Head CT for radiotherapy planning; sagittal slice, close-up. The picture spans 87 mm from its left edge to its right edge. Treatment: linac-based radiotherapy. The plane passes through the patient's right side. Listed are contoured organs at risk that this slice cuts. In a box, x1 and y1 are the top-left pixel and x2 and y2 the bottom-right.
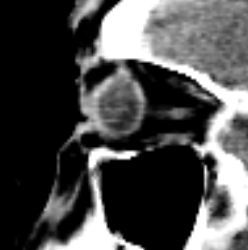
{"right optic nerve": "box x1=149 y1=105 x2=204 y2=119", "right eye": "box x1=86 y1=73 x2=147 y2=134"}